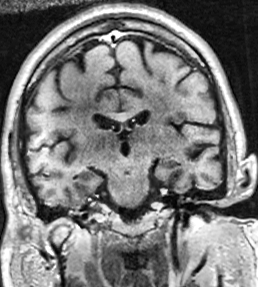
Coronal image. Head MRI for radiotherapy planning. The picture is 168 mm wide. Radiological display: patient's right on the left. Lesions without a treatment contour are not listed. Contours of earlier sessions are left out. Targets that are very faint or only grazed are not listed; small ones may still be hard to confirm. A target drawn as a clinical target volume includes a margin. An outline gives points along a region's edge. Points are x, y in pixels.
A metastasis in the left supramarginal gyrus, 8 x 6 mm: outline 198,84 203,84 205,85 205,86 207,88 208,88 207,91 205,93 200,92 196,88 196,85.